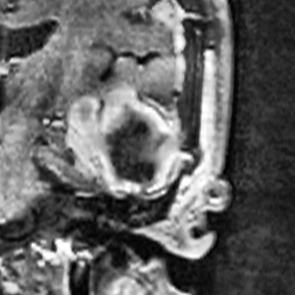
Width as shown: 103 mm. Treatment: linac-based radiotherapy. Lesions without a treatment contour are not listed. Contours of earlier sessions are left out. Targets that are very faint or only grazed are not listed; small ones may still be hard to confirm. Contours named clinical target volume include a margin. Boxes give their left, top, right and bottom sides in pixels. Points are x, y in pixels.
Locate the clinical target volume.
There is a clinical target volume in the left temporal lobe, 46 x 40 mm, at box left=68, top=90, right=191, bottom=205.
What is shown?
Coronal image, close-up. T1-weighted brain MRI for radiotherapy planning.